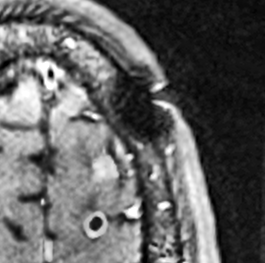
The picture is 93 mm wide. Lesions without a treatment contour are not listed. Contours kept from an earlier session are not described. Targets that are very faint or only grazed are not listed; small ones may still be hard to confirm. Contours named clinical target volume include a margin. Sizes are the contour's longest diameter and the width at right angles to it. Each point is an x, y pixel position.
Findings: Axial image, close-up. T1-weighted MRI of the head. A metastasis in the left parietal lobe, 10 x 9 mm: (96, 224). A metastasis in the left frontal lobe measures 13 x 8 mm; position: (106, 168).
Impression: 2 targets described on this slice.